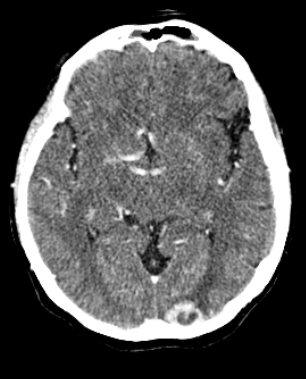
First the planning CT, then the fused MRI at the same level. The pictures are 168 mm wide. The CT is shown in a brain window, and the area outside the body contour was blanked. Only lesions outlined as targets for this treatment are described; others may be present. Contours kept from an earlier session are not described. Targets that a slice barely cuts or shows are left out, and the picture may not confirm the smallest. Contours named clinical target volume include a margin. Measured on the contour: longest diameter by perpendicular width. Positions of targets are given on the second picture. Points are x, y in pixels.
The brainstem is at (136, 196).
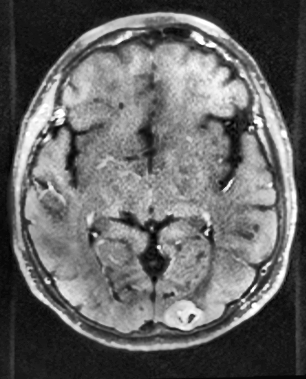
A metastasis in the left occipital lobe measures 24 x 17 mm; position: (183, 314).